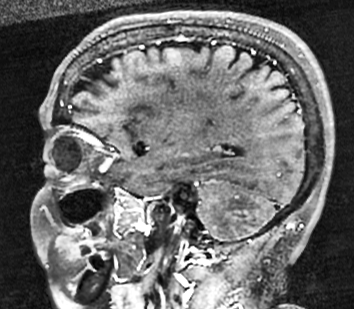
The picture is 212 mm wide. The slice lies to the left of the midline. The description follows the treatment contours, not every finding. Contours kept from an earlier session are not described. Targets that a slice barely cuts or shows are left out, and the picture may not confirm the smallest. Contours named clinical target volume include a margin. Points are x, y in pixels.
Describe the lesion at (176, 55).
There is a metastasis in the left frontal lobe, 9 x 8 mm.
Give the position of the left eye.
(67, 152)
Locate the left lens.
(55, 152)
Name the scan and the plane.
T1-weighted MRI of the head, sagittal image.